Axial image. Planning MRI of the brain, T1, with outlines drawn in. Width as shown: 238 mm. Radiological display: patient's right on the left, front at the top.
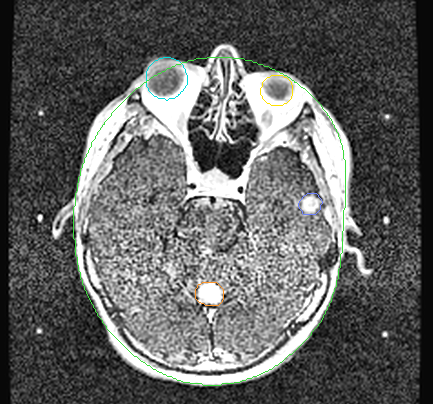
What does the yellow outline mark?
The left eye.
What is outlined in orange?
The gross tumor volume (GTV) of a metastasis.
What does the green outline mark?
The external contour of the head.
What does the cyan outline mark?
The right eye.
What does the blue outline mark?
The gross tumor volume (GTV) of a metastasis on the left.